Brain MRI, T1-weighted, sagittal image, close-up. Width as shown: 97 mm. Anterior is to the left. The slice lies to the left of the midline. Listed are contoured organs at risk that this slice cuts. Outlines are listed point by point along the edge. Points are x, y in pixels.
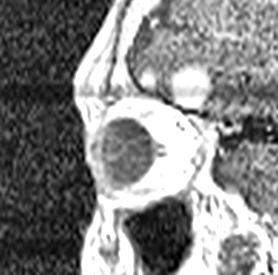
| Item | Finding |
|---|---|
| Left eye | outline 109,113 141,113 163,137 163,164 141,188 109,188 90,170 87,136 |